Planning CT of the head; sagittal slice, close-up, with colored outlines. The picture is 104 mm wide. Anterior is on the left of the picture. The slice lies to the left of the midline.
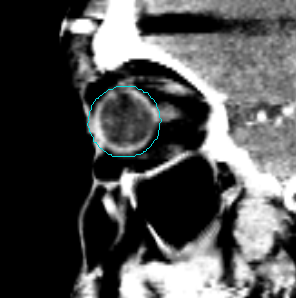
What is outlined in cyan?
The left eye.